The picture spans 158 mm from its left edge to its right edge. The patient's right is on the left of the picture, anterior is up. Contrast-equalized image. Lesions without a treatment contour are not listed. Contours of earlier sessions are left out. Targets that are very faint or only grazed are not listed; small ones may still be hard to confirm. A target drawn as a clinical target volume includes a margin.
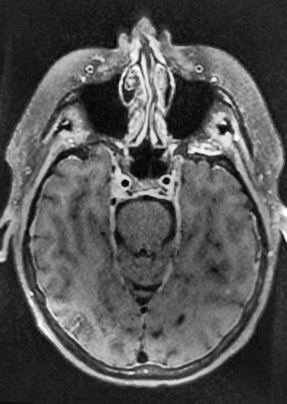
{"study": "Axial image. Planning MRI of the brain, T1", "target": "metastasis in the left temporal lobe, 4 mm"}